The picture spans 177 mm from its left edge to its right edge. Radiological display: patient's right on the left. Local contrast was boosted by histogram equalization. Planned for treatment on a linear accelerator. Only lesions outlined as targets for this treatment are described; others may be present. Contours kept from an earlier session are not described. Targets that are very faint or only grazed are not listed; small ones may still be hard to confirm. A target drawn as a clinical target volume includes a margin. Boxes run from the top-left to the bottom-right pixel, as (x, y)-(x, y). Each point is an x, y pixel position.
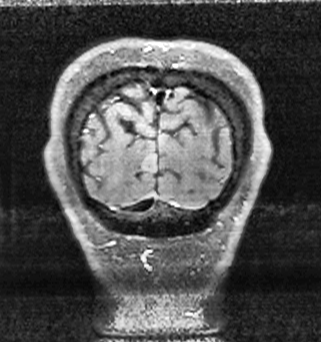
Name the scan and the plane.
Coronal image. T1-weighted brain MRI for radiotherapy planning.
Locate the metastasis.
A metastasis in the right occipital lobe measures 11 x 10 mm; position: box (141, 156)-(157, 176).